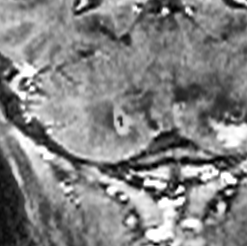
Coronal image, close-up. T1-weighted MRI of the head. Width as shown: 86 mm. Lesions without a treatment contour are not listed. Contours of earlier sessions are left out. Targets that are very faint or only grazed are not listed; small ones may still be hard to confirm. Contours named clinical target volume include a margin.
{"target": "metastasis in the right cerebellar hemisphere, 9 x 6 mm"}